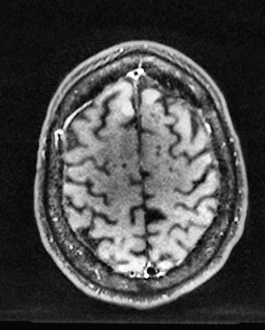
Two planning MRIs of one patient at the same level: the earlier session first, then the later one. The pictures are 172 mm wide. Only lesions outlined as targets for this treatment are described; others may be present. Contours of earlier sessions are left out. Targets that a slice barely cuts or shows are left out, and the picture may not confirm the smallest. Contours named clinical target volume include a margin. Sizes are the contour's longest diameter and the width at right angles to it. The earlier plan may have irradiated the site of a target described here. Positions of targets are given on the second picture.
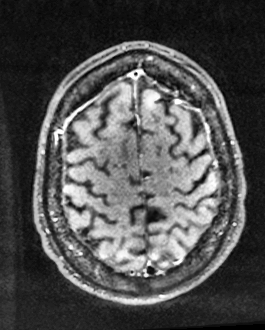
- Target on the later scan only: a metastasis in the left superior frontal lobe, 12 x 8 mm.